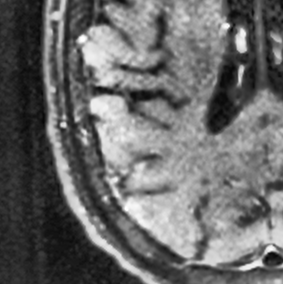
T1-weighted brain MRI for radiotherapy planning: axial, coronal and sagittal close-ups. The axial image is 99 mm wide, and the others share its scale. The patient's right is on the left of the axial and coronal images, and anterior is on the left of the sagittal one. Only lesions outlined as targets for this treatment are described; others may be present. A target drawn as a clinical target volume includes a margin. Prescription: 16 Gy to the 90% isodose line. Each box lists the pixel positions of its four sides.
Axial: 3 mm across and 3 mm from front to back, box left=136, top=164, right=144, bottom=173.
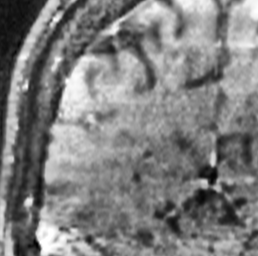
Coronal: 2 mm wide and 2 mm high, box left=87, top=117, right=94, bottom=124.
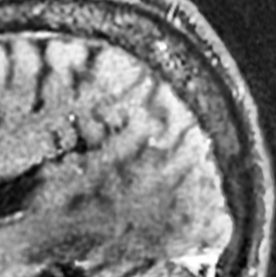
Sagittal: 3 mm from front to back and 3 mm high, box left=149, top=139, right=158, bottom=147.
The metastasis in the right temporo-occipital region measures 4 mm from side to side, 3 mm from front to back and 3 mm in height, with a volume of 0.012 mL.